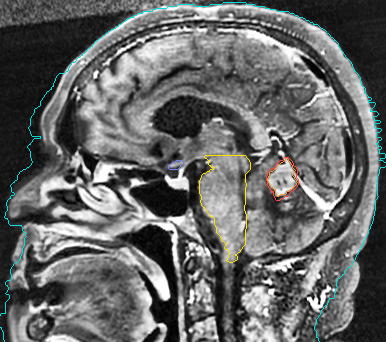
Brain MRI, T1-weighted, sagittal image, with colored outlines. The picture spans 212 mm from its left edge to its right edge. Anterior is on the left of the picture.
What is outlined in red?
The combined planning target volume of several targets.
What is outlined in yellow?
The brainstem.
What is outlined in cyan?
The external contour of the head.
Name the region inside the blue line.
The optic chiasm.
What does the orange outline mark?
The gross tumor volume (GTV) of a metastasis in the cerebellar vermis.